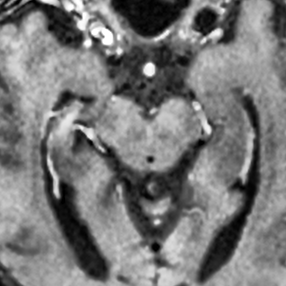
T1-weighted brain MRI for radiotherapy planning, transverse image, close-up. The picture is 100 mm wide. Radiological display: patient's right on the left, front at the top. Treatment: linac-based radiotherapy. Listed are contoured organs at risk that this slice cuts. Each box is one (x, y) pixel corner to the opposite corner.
- The brainstem is at box (97, 94) to (204, 171).